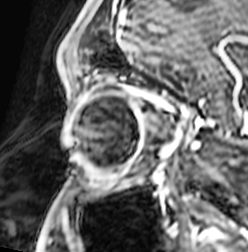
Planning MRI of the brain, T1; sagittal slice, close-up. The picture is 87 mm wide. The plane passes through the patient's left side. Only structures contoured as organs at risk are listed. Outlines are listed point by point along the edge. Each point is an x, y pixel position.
- Left eye: outline (105, 94) (115, 100) (138, 100) (145, 118) (145, 140) (137, 157) (127, 158) (124, 164) (95, 164) (91, 158) (80, 158) (72, 141) (72, 112) (80, 100) (101, 100).
- Left lens: outline (87, 116) (92, 120) (94, 129) (85, 141) (82, 126).